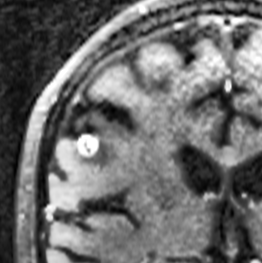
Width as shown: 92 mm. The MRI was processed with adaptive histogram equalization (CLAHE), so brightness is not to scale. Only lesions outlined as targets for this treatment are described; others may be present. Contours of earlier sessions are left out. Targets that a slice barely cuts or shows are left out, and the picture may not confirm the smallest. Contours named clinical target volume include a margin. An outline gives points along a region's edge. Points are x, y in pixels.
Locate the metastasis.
A metastasis in the right parietal lobe, 9 x 8 mm: outline (83, 136) (90, 136) (96, 141) (96, 154) (93, 159) (83, 159) (78, 156) (76, 150) (78, 140).
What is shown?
Coronal image, close-up. Planning MRI of the brain, T1.